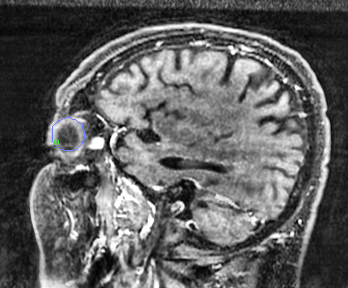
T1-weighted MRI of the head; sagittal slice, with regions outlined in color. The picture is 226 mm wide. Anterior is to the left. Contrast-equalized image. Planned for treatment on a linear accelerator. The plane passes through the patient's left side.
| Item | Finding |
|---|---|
| Blue | the left eye |
| Green | the left lens |